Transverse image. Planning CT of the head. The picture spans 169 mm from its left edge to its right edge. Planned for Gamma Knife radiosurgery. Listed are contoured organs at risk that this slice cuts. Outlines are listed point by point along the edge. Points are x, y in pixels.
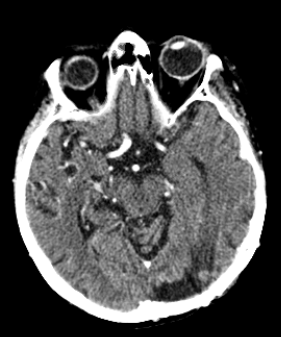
Position of the brainstem: outline 149,171 156,172 167,185 150,217 132,217 119,201 97,197 99,186 115,176 131,175 140,185 142,175. Position of the left eye: outline 177,36 196,42 203,52 203,65 189,79 170,77 160,65 162,47. Left lens: outline 176,41 187,42 190,47 189,51 187,53 176,53 172,49 172,44. Position of the right eye: outline 82,54 97,61 100,75 92,88 78,91 68,85 63,70 69,59.